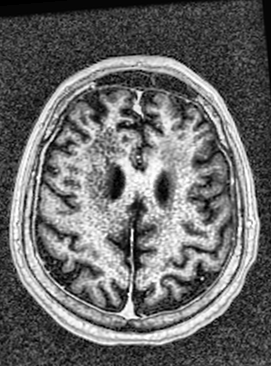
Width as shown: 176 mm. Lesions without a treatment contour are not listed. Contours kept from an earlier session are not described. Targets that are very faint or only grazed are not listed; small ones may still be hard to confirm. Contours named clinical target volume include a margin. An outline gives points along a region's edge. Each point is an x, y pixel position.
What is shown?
Planning MRI of the brain, T1, transverse image.
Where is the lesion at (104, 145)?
On the right, a clinical target volume of 65 x 32 mm.